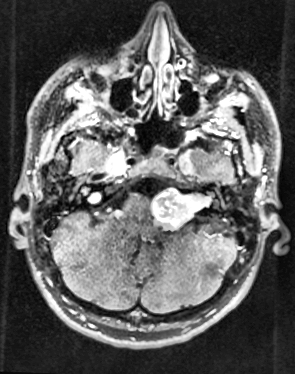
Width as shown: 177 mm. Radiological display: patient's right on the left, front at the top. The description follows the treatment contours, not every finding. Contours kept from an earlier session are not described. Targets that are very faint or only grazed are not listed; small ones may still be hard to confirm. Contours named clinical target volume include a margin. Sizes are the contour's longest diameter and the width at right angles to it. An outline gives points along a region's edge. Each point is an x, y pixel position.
Transverse image. Planning MRI of the brain, T1. A tumor on the left measures 38 x 26 mm; position: outline (170, 185) (177, 185) (184, 193) (199, 191) (212, 196) (209, 205) (202, 206) (181, 228) (164, 228) (154, 223) (152, 198).